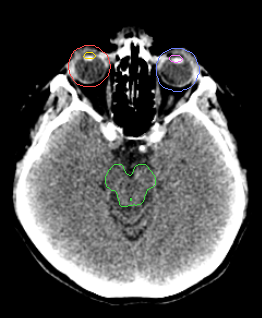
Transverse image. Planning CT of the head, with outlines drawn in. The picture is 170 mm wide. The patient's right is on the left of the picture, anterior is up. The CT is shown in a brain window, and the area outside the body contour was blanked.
{"yellow": "the right lens", "blue": "the left eye", "green": "the brainstem", "magenta": "the left lens", "red": "the right eye"}